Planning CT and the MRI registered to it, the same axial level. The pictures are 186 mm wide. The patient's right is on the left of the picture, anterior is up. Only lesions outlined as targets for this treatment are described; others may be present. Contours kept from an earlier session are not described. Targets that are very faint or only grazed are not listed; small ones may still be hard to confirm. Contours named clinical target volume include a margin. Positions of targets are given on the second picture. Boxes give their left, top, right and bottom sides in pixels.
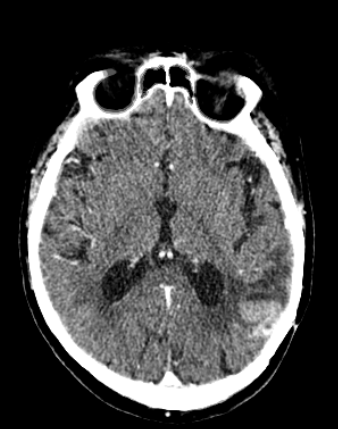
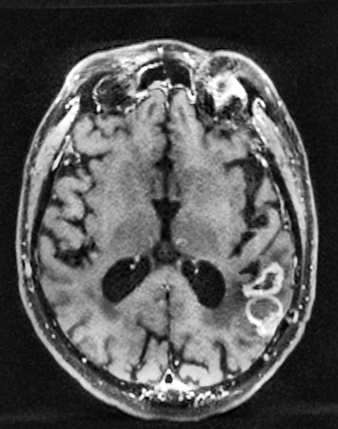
{"target": "metastasis in the left parietal lobe, 18 x 12 mm, box left=257, top=310, right=283, bottom=339"}